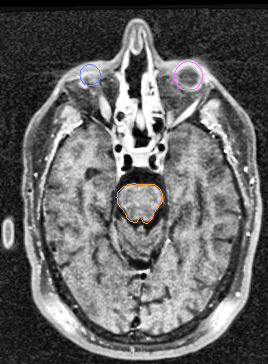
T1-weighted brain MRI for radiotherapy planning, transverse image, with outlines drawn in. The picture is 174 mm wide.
{"orange": "the brainstem", "magenta": "the left eye", "blue": "the right eye"}